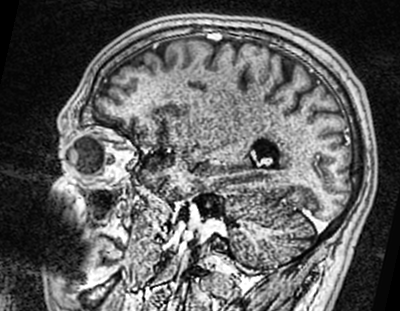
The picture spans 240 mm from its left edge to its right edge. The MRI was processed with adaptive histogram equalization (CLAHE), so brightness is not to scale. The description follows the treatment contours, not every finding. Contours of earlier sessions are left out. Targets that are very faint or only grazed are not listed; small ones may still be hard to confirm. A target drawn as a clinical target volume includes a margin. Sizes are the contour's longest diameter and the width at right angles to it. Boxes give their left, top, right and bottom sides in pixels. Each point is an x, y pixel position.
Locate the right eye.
box left=70, top=135, right=111, bottom=179
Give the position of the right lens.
box left=73, top=146, right=82, bottom=162
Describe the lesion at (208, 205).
There is a lesion in the right internal auditory canal, 8 mm.
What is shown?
Sagittal image. T1-weighted MRI of the head.